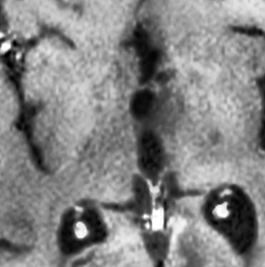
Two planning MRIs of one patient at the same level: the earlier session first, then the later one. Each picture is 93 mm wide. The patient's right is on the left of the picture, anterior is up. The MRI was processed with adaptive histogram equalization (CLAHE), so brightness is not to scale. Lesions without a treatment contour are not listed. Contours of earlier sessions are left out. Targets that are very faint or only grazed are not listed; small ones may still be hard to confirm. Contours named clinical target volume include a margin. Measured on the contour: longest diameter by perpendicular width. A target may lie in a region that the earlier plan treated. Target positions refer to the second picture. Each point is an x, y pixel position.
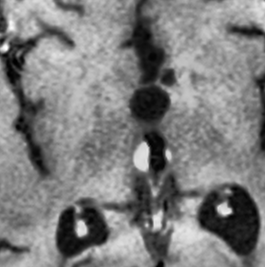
New target on the later scan: a tumor in or next to the ventricles, 10 x 7 mm, position (142, 150). The earlier plan had no target at this site. On the later scan a tumor on the left was outlined as a new target, 5 mm, position (169, 155); the earlier plan had no target here.